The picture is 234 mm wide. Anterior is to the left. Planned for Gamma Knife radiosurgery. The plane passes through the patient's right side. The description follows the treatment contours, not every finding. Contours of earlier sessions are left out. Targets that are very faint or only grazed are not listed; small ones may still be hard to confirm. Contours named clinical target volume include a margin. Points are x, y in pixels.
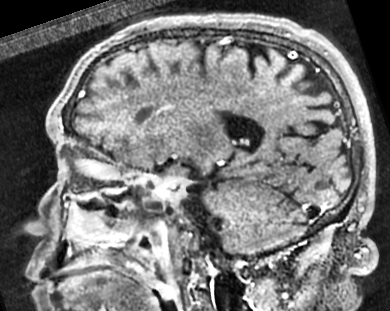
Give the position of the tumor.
A tumor at the right skull base measures 30 x 20 mm; position: (171, 189).
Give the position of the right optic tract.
(183, 156)
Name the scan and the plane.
T1-weighted brain MRI for radiotherapy planning; sagittal slice.